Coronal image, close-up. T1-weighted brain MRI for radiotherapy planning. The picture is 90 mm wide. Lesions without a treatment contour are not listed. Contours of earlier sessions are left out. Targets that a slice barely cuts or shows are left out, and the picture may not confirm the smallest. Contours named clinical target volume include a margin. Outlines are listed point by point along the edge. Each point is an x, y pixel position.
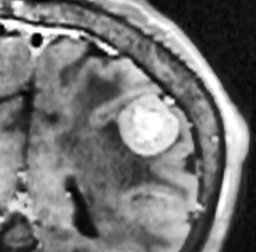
- A metastasis in the left parietal lobe measures 23 x 22 mm; position: outline (143, 94) (156, 94) (164, 100) (180, 124) (172, 146) (153, 158) (133, 152) (119, 127) (121, 113).